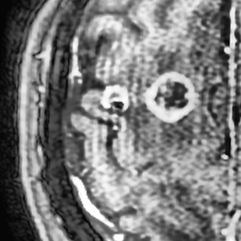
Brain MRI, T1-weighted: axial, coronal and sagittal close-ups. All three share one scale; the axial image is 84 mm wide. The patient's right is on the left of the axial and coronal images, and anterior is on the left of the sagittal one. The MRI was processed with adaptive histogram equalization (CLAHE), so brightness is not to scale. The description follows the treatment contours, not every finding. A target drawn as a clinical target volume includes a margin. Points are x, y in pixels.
Axial: 10 mm across and 9 mm from front to back, (115, 99).
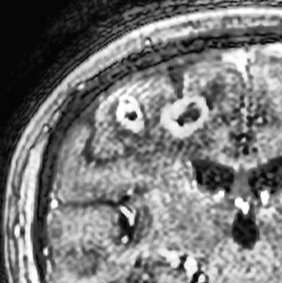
Coronal: 9 mm wide and 13 mm high, (128, 113).
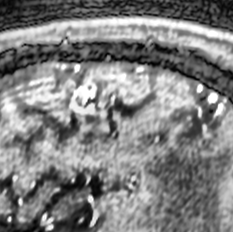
Sagittal: 10 mm from front to back and 12 mm high, (83, 100).
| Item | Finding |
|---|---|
| Target | metastasis in the right frontal lobe, 10 x 10 x 14 mm, 0.52 mL |